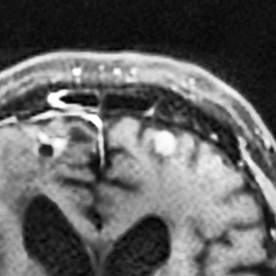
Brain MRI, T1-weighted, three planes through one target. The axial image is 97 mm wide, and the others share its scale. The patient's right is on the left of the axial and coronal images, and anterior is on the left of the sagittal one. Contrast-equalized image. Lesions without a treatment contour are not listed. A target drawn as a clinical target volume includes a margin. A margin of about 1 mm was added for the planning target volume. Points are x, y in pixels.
Axial: 8 mm across and 8 mm from front to back, (164, 143).
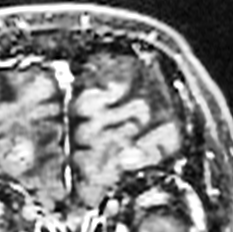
Coronal: 8 mm wide and 5 mm high, (132, 150).
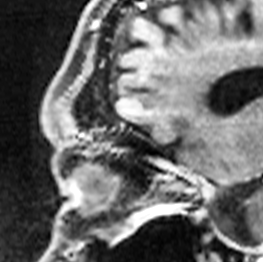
Sagittal: 8 mm from front to back and 5 mm high.
The metastasis in the left frontal lobe measures 8 mm from side to side, 8 mm from front to back and 5 mm in height, with a volume of 0.19 mL.